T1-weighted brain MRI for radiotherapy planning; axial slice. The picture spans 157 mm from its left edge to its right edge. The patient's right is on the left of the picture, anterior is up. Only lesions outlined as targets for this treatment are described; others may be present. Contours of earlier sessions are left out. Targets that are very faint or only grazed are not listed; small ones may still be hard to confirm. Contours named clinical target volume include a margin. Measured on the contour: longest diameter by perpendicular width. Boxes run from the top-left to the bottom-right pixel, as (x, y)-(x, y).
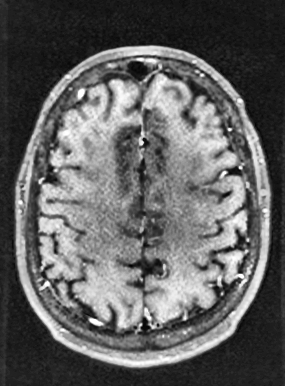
A metastasis in the right frontal lobe, 5 mm: box (62, 131)-(70, 138).